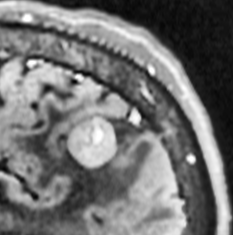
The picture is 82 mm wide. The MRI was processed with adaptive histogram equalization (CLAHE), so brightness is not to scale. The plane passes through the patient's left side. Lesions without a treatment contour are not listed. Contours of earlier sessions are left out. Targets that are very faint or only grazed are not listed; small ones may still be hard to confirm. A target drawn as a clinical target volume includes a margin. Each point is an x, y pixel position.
{"study": "T1-weighted brain MRI for radiotherapy planning, sagittal image, close-up", "target": "metastasis in the left parietal lobe, 19 x 17 mm, (92, 143)"}